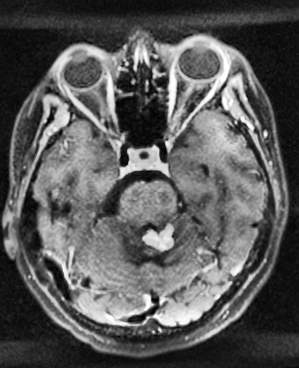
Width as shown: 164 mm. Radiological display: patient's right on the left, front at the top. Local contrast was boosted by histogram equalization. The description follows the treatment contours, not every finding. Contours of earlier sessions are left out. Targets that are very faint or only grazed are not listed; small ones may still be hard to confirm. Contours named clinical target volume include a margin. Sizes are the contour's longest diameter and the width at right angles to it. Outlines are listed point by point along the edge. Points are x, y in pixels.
- Transverse image. Brain MRI, T1-weighted.
- There is a metastasis in the left cerebellar hemisphere, 18 x 15 mm, at outline 168,225 172,225 174,230 174,245 169,249 159,250 143,241 143,236 147,234 148,229 152,228 157,231 164,229.
- A metastasis on the left measures 4 mm; position: outline 198,248 203,248 204,249 202,254 197,253 198,251.
- Position of the left optic nerve: outline 187,88 191,88 192,90 191,94 189,96 185,97 185,91.
- Position of the right lens: outline 86,50 90,51 92,56 87,59 78,59 76,57 78,53.
- Position of the left eye: outline 191,36 210,38 225,57 221,76 206,88 187,87 172,68 175,48.